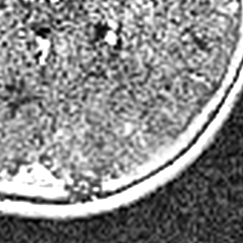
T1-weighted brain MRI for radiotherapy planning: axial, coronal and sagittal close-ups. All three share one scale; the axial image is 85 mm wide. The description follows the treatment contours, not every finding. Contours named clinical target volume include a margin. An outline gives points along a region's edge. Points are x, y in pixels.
Axial: 3 mm across and 5 mm from front to back.
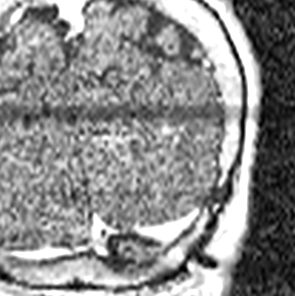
Coronal: 3 mm wide and 5 mm high, outline 164,121 169,125 166,137 158,130.
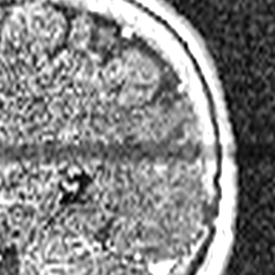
Sagittal: 5 mm from front to back and 5 mm high, outline 157,161 166,161 168,163 168,168 161,174 157,174 154,170.
Findings: The metastasis on the left measures 3 mm from side to side, 5 mm from front to back and 5 mm in height, with a volume of 0.04 mL.